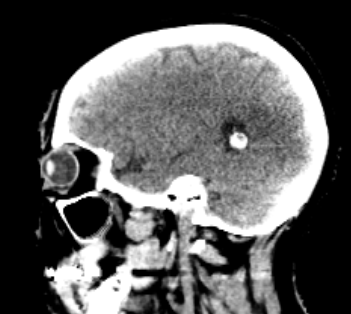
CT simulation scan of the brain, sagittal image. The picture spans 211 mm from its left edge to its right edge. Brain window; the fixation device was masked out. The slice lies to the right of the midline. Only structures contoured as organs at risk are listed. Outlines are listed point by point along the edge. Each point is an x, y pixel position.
{"right lens": "outline (47, 171) (50, 172) (50, 181) (48, 185) (42, 186) (42, 175)", "right eye": "outline (49, 156) (62, 158) (72, 168) (71, 186) (56, 196) (46, 195) (39, 188) (42, 187) (43, 181) (39, 178) (37, 164)"}